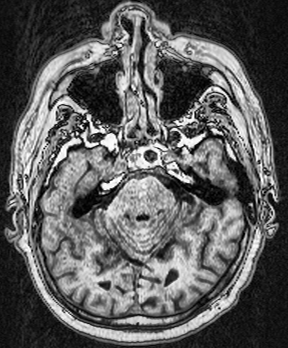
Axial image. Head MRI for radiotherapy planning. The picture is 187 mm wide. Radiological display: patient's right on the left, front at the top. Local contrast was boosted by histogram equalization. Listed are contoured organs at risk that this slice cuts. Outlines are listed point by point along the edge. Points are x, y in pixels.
Findings: Position of the brainstem: outline 145,176 155,176 168,187 175,199 172,207 160,212 139,212 136,215 128,215 122,210 113,210 113,197 120,187 131,179 143,179.